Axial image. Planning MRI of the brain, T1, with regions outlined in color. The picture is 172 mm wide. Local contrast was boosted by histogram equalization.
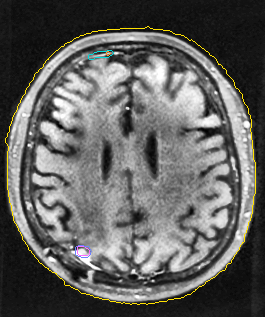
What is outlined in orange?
The gross tumor volume (GTV) of a metastasis in the right frontal lobe.
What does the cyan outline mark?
The planning target volume (PTV).
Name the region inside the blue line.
The planning target volume (PTV).
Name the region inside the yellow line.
The external contour of the head.
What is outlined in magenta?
The gross tumor volume (GTV) of a metastasis in the right parietal lobe.